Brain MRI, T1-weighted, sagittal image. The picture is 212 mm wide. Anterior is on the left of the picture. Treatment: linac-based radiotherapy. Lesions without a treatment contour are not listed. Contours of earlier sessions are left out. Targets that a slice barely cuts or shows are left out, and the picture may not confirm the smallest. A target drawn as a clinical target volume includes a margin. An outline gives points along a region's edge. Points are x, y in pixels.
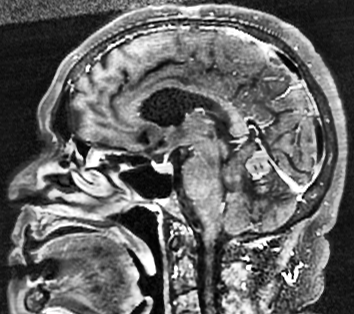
{"target": "metastasis in the cerebellar vermis, 21 x 16 mm, outline (263, 146) (270, 155) (268, 160) (272, 168) (262, 178) (254, 180) (253, 174) (247, 169) (247, 158) (252, 156)", "optic chiasm": "outline (161, 148) (167, 148) (164, 155) (155, 155) (155, 151)", "brainstem": "outline (188, 143) (225, 143) (229, 148) (224, 162) (224, 225) (215, 240) (209, 240) (208, 224) (184, 185) (183, 165) (197, 153)"}